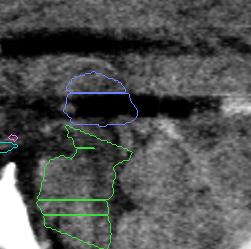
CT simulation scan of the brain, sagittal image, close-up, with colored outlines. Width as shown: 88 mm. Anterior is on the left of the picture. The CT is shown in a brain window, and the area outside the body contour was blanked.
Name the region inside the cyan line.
The optic chiasm.
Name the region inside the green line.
The brainstem.
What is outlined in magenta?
The left optic tract.
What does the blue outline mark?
The gross tumor volume (GTV) of a tumor in or next to the ventricles.